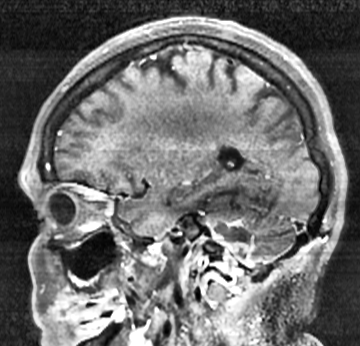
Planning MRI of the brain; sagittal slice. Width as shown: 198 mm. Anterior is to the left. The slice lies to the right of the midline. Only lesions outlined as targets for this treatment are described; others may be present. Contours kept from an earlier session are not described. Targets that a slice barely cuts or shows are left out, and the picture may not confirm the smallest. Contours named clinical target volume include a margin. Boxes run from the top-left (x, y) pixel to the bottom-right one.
A clinical target volume around a surgical cavity in the right cerebellar hemisphere measures 36 x 21 mm; position: box (211, 219) to (266, 267). Position of the right eye: box (42, 188) to (81, 227). The right optic nerve is at box (86, 205) to (97, 212).